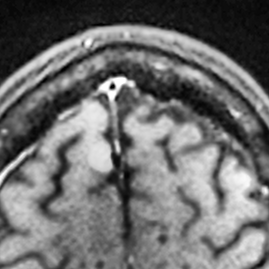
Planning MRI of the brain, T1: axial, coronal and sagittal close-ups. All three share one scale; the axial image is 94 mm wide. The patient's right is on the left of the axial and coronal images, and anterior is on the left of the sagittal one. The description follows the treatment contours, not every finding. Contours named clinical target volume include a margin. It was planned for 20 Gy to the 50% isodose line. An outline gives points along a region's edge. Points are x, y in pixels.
Axial: 9 mm across and 13 mm from front to back, outline 100,138 107,138 110,142 111,158 115,170 109,174 97,171 88,161 94,142.
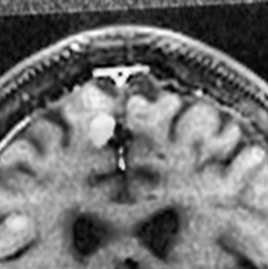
Coronal: 8 mm wide and 11 mm high.
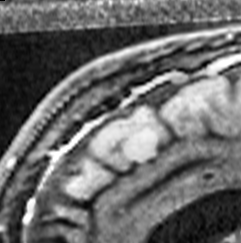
Sagittal: 12 mm from front to back and 11 mm high.
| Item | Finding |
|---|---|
| Target | metastasis in the right frontal lobe, 11 x 13 x 11 mm, 0.60 mL |